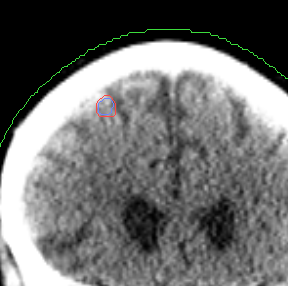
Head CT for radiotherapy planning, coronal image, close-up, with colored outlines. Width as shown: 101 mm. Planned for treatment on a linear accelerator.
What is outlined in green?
The external contour of the head.
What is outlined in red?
The planning target volume (PTV).
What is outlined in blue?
The gross tumor volume (GTV) of a metastasis in the right frontal lobe.